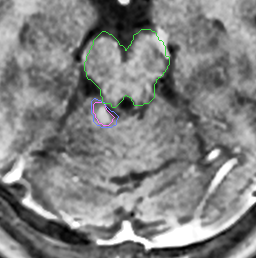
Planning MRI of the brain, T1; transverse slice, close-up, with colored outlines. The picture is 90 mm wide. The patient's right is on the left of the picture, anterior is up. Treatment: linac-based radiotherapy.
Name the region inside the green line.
The brainstem.
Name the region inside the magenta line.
The gross tumor volume (GTV) of a metastasis in the right cerebellar hemisphere.
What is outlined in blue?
The planning target volume (PTV).